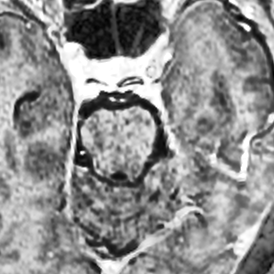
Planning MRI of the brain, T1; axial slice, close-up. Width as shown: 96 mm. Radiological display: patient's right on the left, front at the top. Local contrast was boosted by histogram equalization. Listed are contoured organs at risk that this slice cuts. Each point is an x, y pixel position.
Position of the brainstem: (120, 139).